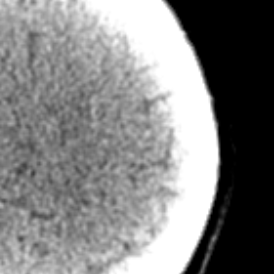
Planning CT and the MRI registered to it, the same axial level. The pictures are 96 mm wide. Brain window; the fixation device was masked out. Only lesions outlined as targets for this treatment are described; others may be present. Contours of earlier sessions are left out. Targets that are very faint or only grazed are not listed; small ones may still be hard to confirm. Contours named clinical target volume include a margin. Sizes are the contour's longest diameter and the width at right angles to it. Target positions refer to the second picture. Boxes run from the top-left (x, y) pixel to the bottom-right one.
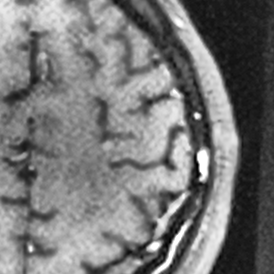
A metastasis in the left frontal lobe, 4 mm: box (103, 136) to (113, 146).